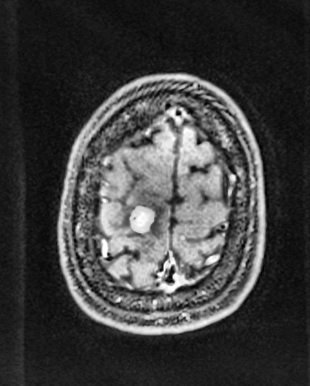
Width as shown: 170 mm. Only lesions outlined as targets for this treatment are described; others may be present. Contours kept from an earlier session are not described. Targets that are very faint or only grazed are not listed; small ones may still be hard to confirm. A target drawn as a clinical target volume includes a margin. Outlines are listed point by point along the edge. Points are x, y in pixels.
Findings: Transverse image. T1-weighted brain MRI for radiotherapy planning. A metastasis in the right frontal lobe, 15 mm: outline (143, 204) (155, 212) (155, 221) (145, 231) (137, 230) (129, 220) (132, 210).
Impression: Metastasis in the right frontal lobe.